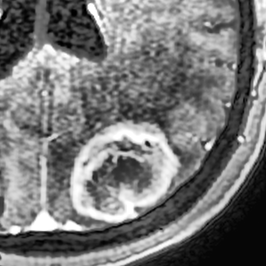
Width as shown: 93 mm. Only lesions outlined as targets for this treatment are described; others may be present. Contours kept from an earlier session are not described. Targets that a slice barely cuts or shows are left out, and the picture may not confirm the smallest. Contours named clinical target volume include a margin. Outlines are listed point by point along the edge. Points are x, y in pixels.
Planning MRI of the brain, T1, transverse image, close-up. A metastasis in the left parietal lobe measures 40 x 31 mm; position: outline (118, 123) (161, 131) (178, 169) (167, 192) (130, 219) (81, 215) (71, 197) (73, 168) (84, 147).